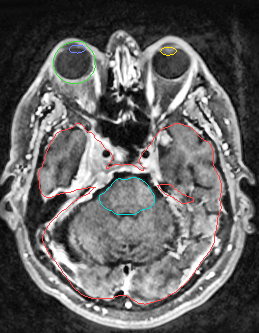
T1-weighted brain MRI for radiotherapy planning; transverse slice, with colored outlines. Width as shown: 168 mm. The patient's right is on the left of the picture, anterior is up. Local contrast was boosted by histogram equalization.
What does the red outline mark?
The brain.
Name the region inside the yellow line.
The left lens.
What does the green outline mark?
The right eye.
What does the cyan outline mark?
The brainstem.
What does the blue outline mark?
The right lens.